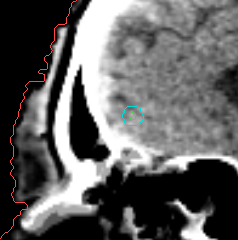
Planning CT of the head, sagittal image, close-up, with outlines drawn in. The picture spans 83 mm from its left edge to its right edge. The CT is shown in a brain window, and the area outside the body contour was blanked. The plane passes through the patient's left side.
- Green: the gross tumor volume (GTV) of a metastasis in the left frontal lobe.
- Cyan: the planning target volume (PTV).
- Red: the external contour of the head.